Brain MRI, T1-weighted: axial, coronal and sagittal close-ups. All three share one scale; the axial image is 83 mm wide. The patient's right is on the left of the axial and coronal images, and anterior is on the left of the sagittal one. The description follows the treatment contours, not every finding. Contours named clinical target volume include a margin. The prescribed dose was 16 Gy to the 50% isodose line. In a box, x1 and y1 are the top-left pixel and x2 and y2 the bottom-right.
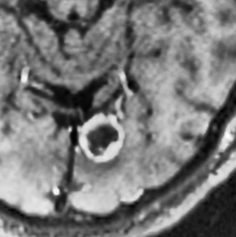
Axial: 17 mm across and 17 mm from front to back.
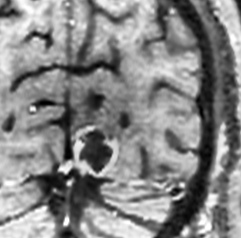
Coronal: 17 mm wide and 18 mm high, box x1=73 y1=126 x2=122 y2=177.
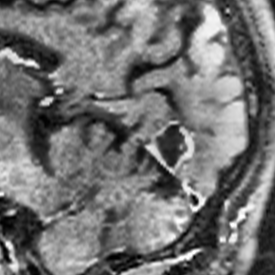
Sagittal: 17 mm from front to back and 18 mm high, box x1=146 y1=121 x2=195 y2=173.
The metastasis on the left measures 19 mm from side to side, 17 mm from front to back and 18 mm in height, with a volume of 2.4 mL.